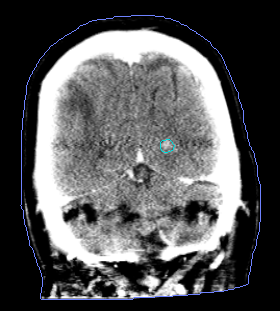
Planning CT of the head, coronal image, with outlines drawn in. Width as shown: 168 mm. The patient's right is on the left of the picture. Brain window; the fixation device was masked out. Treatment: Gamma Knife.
{"cyan": "the gross tumor volume (GTV) of a metastasis in the left occipital lobe", "blue": "the external contour of the head"}